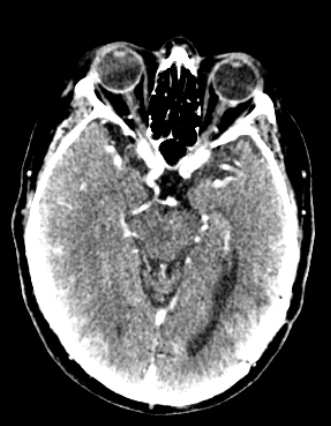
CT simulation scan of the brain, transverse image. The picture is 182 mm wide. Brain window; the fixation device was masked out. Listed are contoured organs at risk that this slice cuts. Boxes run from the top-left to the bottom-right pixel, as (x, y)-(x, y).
Findings: Position of the brainstem: box (132, 204)-(197, 260). Right eye: box (91, 44)-(145, 98). Left lens: box (227, 62)-(248, 77). The right lens is at box (112, 55)-(130, 65). Position of the left eye: box (210, 55)-(260, 105).